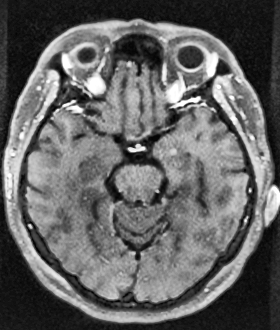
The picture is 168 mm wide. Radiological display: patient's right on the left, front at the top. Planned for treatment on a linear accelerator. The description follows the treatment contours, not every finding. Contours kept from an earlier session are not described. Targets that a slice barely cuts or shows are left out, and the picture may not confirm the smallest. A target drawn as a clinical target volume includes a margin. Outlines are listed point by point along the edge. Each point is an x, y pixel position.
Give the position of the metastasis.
There is a metastasis in the left temporal lobe, 4 mm, at outline 171,149 176,149 177,153 171,155.
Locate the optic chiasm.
outline 147,126 152,126 154,130 152,130 148,136 146,136 140,141 130,142 124,138 123,131 128,131 131,135 136,137 140,135
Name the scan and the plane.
Head MRI for radiotherapy planning; transverse slice.
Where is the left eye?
outline 185,43 196,43 205,50 206,65 198,74 183,74 174,64 176,49